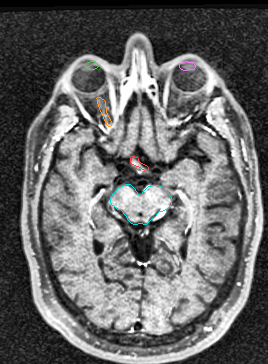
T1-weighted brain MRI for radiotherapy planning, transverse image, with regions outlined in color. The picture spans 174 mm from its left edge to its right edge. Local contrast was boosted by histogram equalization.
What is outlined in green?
The right lens.
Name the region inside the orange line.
The right optic nerve.
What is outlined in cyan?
The brainstem.
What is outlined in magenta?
The left lens.
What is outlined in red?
The optic chiasm.